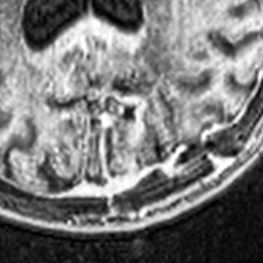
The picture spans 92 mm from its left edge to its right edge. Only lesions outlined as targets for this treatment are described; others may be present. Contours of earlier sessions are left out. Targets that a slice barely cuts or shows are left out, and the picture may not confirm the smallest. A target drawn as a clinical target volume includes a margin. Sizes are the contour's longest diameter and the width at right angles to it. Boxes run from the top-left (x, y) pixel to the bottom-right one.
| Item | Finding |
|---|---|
| Study | T1-weighted brain MRI for radiotherapy planning; axial slice, close-up |
| Target | clinical target volume around a surgical cavity in the left parieto-occipital region, 39 x 32 mm, box (90, 87) to (164, 196) |